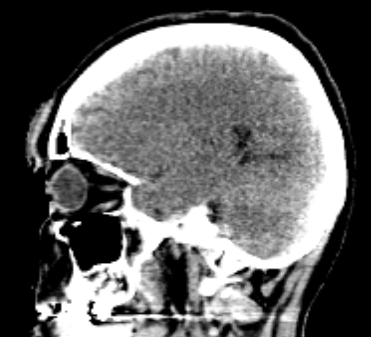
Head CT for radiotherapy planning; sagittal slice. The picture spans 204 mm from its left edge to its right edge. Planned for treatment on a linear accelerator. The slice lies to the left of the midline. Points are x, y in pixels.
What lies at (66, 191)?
The left eye.
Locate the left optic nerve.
(103, 194)
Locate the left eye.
(66, 191)